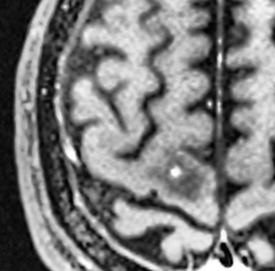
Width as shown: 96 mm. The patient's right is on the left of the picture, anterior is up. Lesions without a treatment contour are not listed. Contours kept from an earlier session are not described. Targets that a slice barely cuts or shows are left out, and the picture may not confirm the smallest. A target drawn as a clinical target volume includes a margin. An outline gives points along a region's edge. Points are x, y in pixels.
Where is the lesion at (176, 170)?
A metastasis of 6 mm lies in the right frontal lobe.
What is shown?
Planning MRI of the brain, T1, transverse image, close-up.